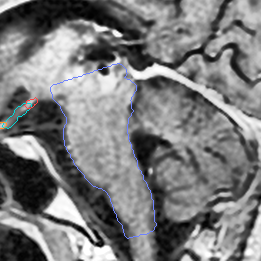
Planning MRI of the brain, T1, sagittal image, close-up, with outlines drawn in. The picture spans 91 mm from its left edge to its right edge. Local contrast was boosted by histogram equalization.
{"cyan": "the optic chiasm", "orange": "the left optic nerve", "blue": "the brainstem", "red": "the left optic tract"}